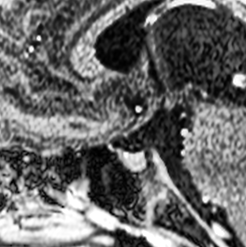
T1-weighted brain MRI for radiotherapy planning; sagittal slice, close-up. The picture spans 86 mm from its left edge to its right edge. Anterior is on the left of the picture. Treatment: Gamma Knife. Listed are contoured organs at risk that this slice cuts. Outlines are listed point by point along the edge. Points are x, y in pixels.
The optic chiasm is at outline 130,124 139,124 139,128 130,135 122,134 122,130. The right optic tract is at outline 145,100 160,100 168,106 152,113 141,124 132,126 130,119 137,114 139,103.